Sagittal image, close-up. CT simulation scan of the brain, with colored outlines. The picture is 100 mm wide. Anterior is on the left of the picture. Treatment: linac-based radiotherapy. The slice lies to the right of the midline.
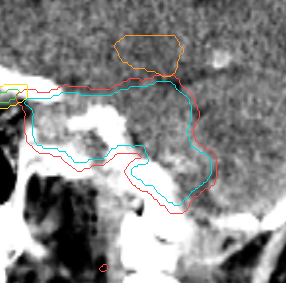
- Cyan: the gross tumor volume (GTV) of a tumor on the right.
- Red: the planning target volume (PTV).
- Yellow: the planning risk volume of the optic apparatus, which adds a margin to it.
- Green: the right optic nerve.
- Orange: the brainstem.